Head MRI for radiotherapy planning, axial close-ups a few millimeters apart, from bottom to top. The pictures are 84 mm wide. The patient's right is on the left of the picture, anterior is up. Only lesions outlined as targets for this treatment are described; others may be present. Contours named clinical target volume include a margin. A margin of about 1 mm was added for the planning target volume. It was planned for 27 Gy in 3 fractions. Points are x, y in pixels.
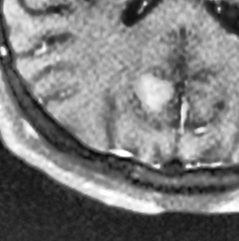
Axial: 11 mm across and 12 mm from front to back, (154, 92).
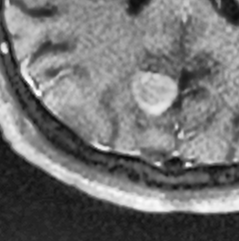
Axial: 16 mm across and 16 mm from front to back.
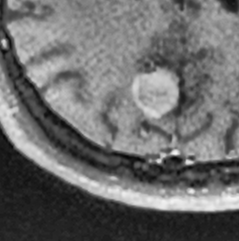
Axial: 17 mm across and 19 mm from front to back, (157, 93).
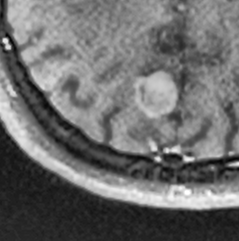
Axial: 16 mm across and 17 mm from front to back, (156, 94).
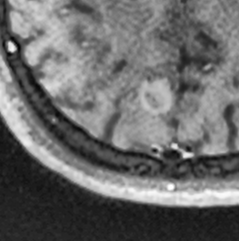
Axial: 12 mm across and 13 mm from front to back, (155, 98).
Findings: Target: a metastasis on the right, 17 x 19 x 17 mm (transverse, anteroposterior, craniocaudal), 2.4 mL.